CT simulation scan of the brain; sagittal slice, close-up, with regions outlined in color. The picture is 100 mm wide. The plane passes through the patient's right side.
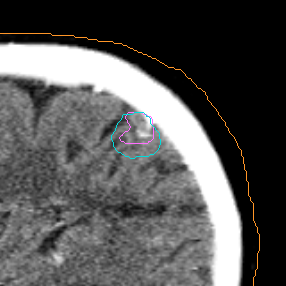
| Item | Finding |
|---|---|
| Magenta | the gross tumor volume (GTV) of a metastasis in the right postcentral gyrus |
| Cyan | the contour of a metastasis in the right parietal lobe, treated in an earlier session |
| Orange | the external contour of the head |